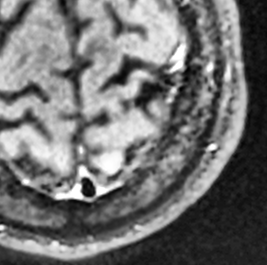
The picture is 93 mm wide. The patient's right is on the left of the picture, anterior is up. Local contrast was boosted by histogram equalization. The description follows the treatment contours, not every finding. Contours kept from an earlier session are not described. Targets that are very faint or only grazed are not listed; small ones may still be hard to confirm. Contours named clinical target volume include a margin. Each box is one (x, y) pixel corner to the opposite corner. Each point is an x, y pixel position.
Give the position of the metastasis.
A metastasis in the left parietal lobe, 8 x 6 mm: box (103, 158) to (123, 176).
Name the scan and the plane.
Brain MRI, T1-weighted; axial slice, close-up.